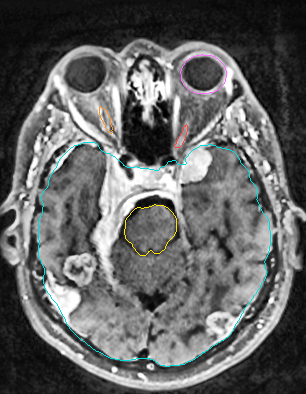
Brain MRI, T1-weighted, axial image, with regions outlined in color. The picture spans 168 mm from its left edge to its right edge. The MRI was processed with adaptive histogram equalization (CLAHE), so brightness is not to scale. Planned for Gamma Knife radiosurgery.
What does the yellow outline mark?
The brainstem.
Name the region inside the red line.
The left optic nerve.
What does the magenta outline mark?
The left eye.
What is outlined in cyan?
The brain.
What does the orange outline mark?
The right optic nerve.